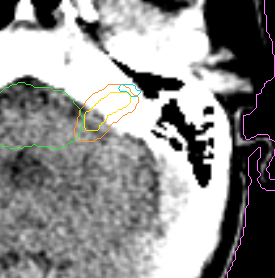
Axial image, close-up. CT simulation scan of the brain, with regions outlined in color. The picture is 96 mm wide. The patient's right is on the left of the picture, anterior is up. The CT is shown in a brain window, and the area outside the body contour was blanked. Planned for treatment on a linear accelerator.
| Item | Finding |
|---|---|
| Yellow | the gross tumor volume (GTV) of a lesion in the left internal auditory canal |
| Orange | the combined planning target volume of several targets |
| Cyan | the left cochlea |
| Magenta | the external contour of the head |
| Green | the brainstem |